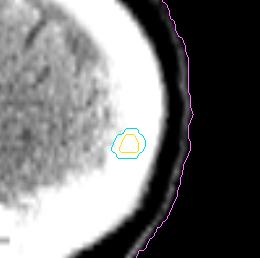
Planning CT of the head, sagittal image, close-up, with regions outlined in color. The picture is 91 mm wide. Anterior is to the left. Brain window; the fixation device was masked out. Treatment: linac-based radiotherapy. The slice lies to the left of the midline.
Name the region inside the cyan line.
The combined planning target volume of several targets.
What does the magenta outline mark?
The external contour of the head.
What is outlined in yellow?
The gross tumor volume (GTV) of a metastasis in the left parieto-occipital region.